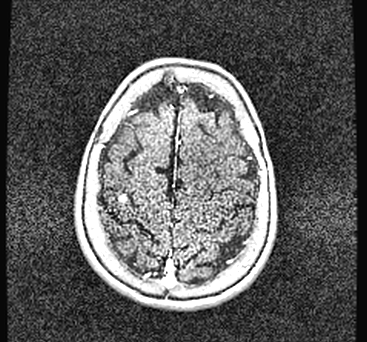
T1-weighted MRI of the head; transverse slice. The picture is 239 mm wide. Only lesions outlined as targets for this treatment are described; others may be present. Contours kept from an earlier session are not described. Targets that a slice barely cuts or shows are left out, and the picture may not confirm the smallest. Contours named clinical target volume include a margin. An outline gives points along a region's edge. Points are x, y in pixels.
- A metastasis on the right, 8 x 7 mm: outline 123,192 127,193 128,201 121,205 117,197.